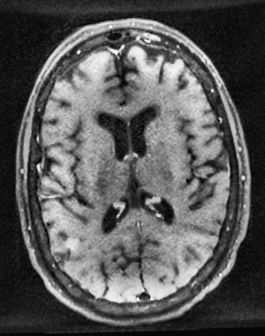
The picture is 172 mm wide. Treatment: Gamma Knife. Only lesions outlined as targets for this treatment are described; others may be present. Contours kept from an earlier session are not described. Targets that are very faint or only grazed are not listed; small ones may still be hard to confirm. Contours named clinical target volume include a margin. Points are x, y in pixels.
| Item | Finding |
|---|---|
| Study | T1-weighted MRI of the head, axial image |
| Target | metastasis in the right temporoparietal region, 9 mm, (72, 243) |